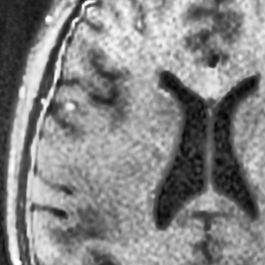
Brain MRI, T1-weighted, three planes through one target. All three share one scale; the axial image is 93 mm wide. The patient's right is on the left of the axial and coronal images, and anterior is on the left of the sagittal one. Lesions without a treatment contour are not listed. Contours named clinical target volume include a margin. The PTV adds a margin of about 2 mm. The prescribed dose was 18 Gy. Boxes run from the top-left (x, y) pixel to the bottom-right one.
Axial: 3 mm across and 3 mm from front to back.
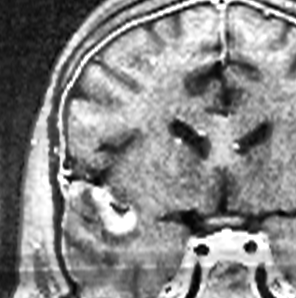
Coronal: 3 mm wide and 2 mm high.
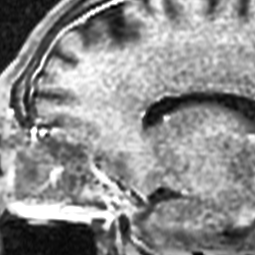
Sagittal: 3 mm from front to back and 2 mm high, box (162, 116) to (170, 122).
Findings: The metastasis in the right frontal lobe measures 3 mm from side to side, 3 mm from front to back and 2 mm in height, with a volume of 0.013 mL.